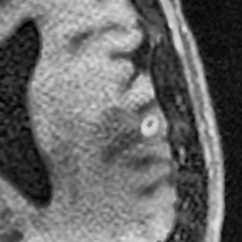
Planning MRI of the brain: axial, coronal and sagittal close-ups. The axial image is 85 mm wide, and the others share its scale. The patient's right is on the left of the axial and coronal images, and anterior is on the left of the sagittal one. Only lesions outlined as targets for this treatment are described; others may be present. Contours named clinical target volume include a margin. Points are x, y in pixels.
Axial: 7 mm across and 7 mm from front to back, (151, 126).
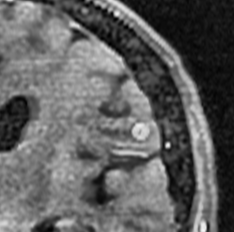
Coronal: 7 mm wide and 6 mm high, (140, 131).
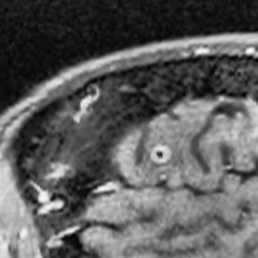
Sagittal: 7 mm from front to back and 6 mm high, (162, 153).
The metastasis in the left frontoparietal region measures 7 mm from side to side, 7 mm from front to back and 6 mm in height, with a volume of 0.12 mL.